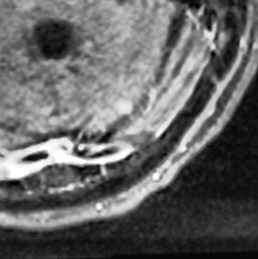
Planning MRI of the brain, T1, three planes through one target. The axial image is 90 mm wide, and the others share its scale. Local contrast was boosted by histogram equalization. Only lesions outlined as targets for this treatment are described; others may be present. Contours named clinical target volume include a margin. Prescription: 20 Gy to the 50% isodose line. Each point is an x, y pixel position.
Axial: 6 mm across and 4 mm from front to back, (123, 106).
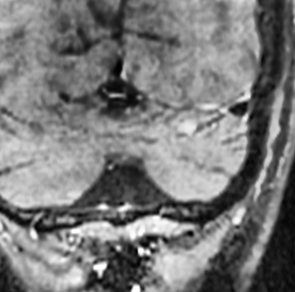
Coronal: 6 mm wide and 3 mm high.
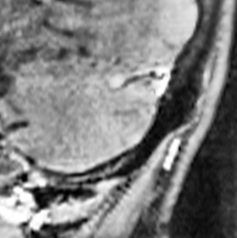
Sagittal: 4 mm from front to back and 3 mm high.
Target: a metastasis in the left cerebellar hemisphere, 6 x 4 x 3 mm (transverse, anteroposterior, craniocaudal), 0.05 mL.